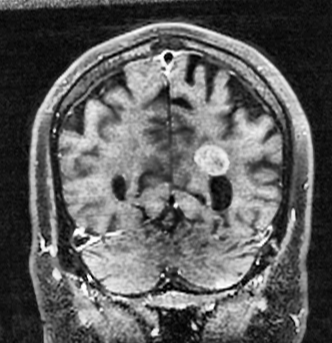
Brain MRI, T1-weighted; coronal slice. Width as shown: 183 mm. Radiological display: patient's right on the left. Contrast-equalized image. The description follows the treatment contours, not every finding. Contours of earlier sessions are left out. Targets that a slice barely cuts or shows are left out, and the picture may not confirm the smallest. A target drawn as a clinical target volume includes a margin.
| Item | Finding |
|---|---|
| Target 1 | metastasis in the left parietal lobe, 21 x 18 mm |
| Target 2 | metastasis in the left cerebellar hemisphere, 13 x 6 mm |